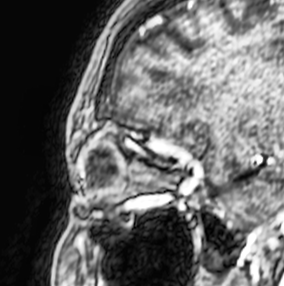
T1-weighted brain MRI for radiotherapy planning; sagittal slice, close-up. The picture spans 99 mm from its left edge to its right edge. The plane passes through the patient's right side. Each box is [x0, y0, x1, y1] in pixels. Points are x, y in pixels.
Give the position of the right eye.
box [74, 136, 134, 199]
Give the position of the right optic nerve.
box [148, 165, 170, 176]
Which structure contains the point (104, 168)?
The right eye.